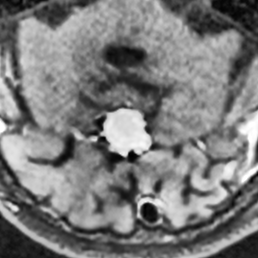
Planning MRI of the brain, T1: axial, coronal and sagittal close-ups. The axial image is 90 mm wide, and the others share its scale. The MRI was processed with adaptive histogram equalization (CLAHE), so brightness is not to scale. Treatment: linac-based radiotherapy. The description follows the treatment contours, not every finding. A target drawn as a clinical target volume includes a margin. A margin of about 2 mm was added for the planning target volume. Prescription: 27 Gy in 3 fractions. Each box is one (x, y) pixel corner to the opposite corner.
Axial: 20 mm across and 18 mm from front to back, box (90, 114) to (148, 165).
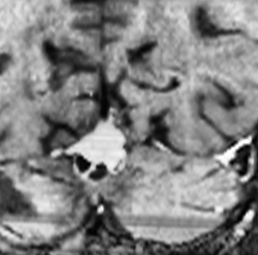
Coronal: 22 mm wide and 24 mm high, box (63, 110) to (125, 179).
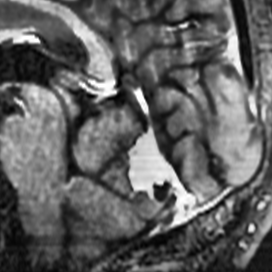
Sagittal: 21 mm from front to back and 27 mm high, box (132, 128) to (192, 205).
Target: a metastasis in the cerebellum, 22 x 21 x 28 mm (transverse, anteroposterior, craniocaudal), 4.0 mL.